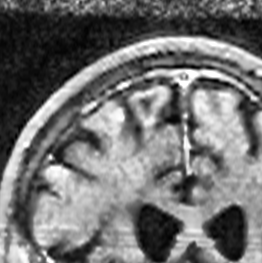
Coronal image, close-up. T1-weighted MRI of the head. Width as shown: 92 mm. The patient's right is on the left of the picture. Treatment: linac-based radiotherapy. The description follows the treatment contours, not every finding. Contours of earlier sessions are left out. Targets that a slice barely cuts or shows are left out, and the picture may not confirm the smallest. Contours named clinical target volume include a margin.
There is a metastasis in the right frontal lobe, 6 mm.